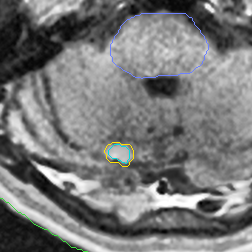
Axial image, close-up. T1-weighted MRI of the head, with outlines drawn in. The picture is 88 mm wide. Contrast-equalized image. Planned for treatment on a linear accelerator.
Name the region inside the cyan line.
The gross tumor volume (GTV) of a metastasis in the right cerebellar hemisphere.
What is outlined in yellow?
The planning target volume (PTV).
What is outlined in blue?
The brainstem.
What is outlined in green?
The external contour of the head.